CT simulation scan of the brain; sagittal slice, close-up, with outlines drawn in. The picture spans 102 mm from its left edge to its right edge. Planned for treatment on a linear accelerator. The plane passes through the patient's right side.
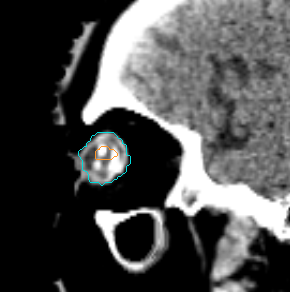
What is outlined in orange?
The right lens.
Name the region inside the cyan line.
The right eye.